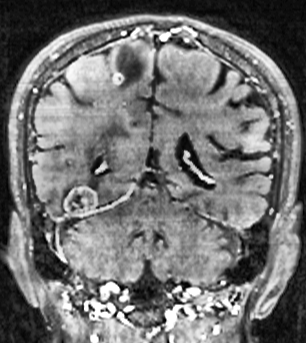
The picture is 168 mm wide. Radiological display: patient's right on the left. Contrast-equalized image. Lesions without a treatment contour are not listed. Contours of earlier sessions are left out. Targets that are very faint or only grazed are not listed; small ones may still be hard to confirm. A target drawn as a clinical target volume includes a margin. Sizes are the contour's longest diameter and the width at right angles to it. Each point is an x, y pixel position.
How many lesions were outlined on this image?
Two.
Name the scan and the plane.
Planning MRI of the brain, T1; coronal slice.
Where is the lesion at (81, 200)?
A metastasis of 20 x 17 mm lies in the right temporal lobe.
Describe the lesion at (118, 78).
There is a metastasis in the right frontoparietal region, 6 mm.